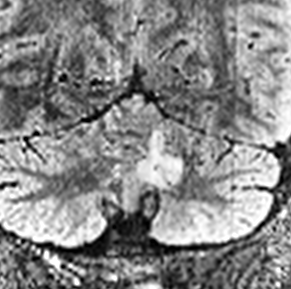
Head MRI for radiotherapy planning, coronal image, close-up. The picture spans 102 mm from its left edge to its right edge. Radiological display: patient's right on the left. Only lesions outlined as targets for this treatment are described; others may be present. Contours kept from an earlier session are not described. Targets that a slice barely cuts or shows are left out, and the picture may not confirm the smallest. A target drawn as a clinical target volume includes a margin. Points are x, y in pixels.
A surgical cavity in the left posterior fossa, 22 x 17 mm: (162, 169); (171, 120).